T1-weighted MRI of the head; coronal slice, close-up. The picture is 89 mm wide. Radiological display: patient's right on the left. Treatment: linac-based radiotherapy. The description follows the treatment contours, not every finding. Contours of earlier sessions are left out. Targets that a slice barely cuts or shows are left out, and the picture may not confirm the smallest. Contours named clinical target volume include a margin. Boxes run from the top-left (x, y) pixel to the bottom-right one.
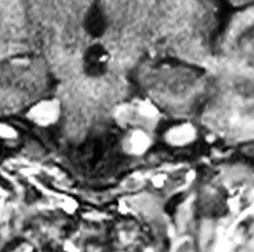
- There is a tumor on the left, 31 x 23 mm, at box (115, 99) to (201, 165).